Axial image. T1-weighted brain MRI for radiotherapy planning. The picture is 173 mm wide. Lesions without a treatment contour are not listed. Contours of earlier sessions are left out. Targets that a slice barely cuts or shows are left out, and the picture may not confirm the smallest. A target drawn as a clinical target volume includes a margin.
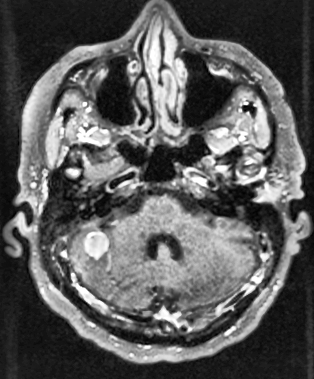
Findings: A metastasis in the right cerebellar hemisphere measures 16 x 15 mm.
Impression: Metastasis in the right cerebellar hemisphere.